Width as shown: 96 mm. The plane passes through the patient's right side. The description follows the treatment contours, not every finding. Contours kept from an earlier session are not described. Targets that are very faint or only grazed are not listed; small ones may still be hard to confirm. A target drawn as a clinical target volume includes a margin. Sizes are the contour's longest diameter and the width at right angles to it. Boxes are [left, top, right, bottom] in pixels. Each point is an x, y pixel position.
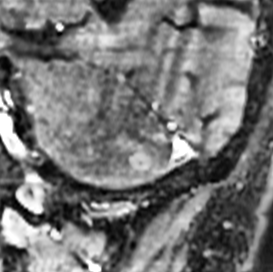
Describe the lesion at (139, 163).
A metastasis of 8 x 6 mm lies in the right cerebellar hemisphere.
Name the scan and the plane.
T1-weighted brain MRI for radiotherapy planning; sagittal slice, close-up.